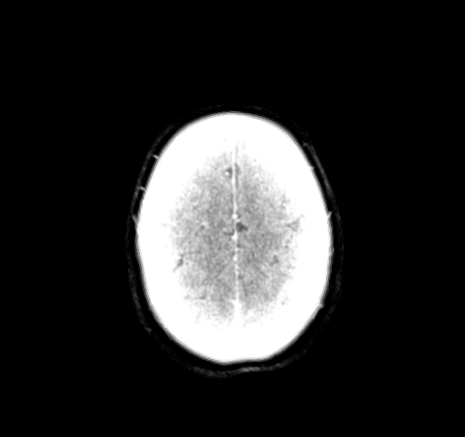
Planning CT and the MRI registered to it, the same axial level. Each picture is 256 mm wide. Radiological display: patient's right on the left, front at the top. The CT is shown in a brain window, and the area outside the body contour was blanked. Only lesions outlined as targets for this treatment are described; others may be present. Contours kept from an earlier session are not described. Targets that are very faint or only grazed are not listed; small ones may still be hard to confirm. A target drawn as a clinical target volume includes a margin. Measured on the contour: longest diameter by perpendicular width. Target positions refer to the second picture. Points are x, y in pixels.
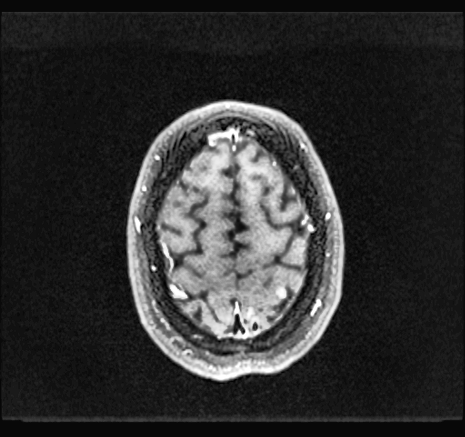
- A metastasis in the left frontoparietal region, 7 x 4 mm: (250, 312).
- A metastasis in the left frontal lobe measures 6 mm; position: (281, 292).